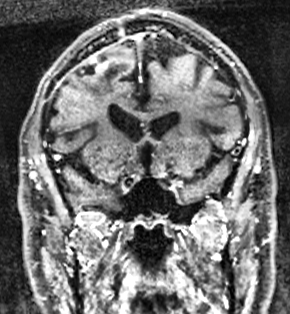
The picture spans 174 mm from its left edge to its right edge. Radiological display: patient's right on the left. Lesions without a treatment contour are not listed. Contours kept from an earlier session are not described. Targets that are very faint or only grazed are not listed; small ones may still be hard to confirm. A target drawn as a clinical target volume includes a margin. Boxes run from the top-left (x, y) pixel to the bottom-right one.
Findings: Brain MRI, T1-weighted; coronal slice. A metastasis in the right frontal lobe measures 12 x 8 mm; position: box (90, 56) to (109, 70).
Impression: Metastasis in the right frontal lobe.